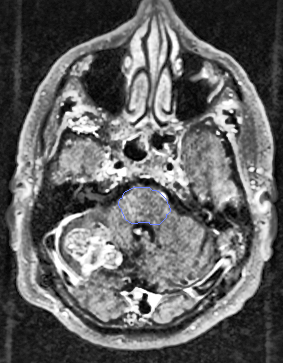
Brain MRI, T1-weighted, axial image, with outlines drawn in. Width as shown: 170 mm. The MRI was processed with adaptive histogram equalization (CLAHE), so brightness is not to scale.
{"blue": "the brainstem"}